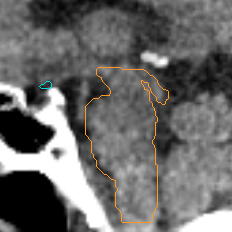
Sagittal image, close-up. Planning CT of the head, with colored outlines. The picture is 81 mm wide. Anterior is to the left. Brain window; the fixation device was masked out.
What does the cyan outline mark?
The optic chiasm.
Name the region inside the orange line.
The brainstem.